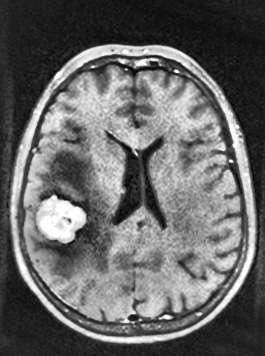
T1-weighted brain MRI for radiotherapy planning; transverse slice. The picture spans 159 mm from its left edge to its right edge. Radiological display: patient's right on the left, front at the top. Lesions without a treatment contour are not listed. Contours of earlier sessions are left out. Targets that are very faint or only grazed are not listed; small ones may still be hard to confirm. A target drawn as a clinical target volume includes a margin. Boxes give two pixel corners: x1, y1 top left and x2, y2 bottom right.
{"target": "metastasis on the right, 29 mm, box x1=38 y1=197 x2=86 y2=244"}